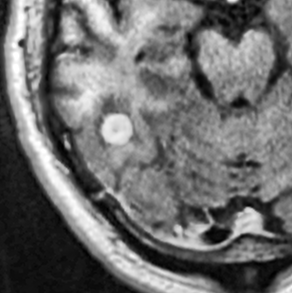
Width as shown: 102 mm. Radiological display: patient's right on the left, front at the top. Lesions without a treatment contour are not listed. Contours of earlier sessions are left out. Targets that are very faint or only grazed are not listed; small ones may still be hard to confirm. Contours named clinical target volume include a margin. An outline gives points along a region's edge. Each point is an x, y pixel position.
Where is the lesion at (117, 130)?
In the right deep temporal lobe, a metastasis of 11 mm.
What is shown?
Planning MRI of the brain, axial image, close-up.